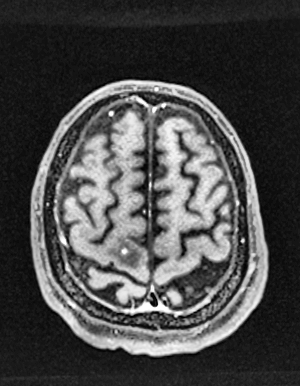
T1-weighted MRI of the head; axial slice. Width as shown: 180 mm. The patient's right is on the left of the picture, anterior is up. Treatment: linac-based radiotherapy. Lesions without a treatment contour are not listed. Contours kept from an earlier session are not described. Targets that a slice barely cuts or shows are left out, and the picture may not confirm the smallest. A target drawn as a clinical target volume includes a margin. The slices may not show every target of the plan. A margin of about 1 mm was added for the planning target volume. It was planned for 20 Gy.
A metastasis of 7 mm lies in the right frontal lobe.
{"targets": "1", "target": "metastasis in the right frontal lobe, 5 x 7 x 6 mm, 0.08 mL"}